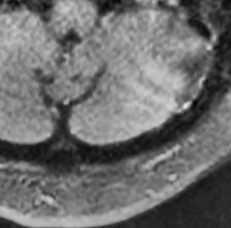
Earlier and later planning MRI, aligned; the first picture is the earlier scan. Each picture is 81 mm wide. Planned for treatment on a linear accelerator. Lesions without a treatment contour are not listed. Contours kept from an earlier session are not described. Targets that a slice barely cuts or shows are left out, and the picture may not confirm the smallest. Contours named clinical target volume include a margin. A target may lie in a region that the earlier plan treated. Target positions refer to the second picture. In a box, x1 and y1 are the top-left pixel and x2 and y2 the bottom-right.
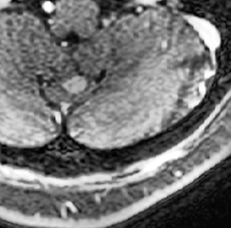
New target on the later scan: a metastasis in the left cerebellar hemisphere, 9 x 6 mm, position box x1=66 y1=74 x2=90 y2=90. The earlier plan had no target at this site.